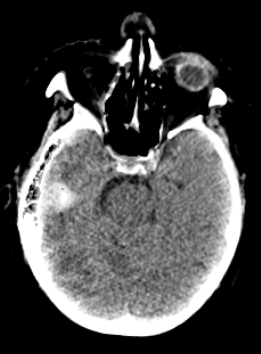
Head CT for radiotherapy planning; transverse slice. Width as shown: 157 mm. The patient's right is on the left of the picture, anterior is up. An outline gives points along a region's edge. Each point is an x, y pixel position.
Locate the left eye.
outline 183,62 204,67 208,81 201,89 190,91 178,80 178,68
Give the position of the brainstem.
outline 124,183 140,183 153,193 153,210 140,226 118,223 106,211 107,195
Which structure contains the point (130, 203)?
The brainstem.